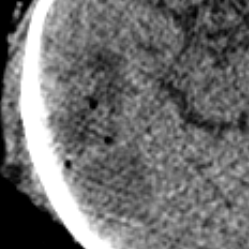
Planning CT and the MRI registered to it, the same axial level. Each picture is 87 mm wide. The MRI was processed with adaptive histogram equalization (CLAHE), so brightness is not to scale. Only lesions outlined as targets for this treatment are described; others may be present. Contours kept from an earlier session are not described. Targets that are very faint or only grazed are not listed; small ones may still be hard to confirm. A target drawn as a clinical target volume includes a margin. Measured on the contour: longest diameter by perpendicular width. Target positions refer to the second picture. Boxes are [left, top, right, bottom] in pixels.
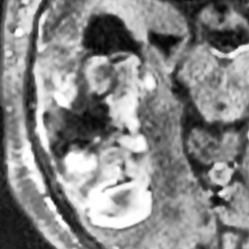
- A surgical cavity in the right temporal region, 70 x 45 mm: box [36, 34, 158, 227].